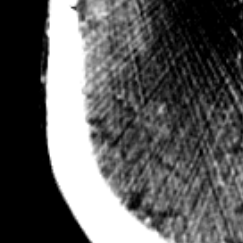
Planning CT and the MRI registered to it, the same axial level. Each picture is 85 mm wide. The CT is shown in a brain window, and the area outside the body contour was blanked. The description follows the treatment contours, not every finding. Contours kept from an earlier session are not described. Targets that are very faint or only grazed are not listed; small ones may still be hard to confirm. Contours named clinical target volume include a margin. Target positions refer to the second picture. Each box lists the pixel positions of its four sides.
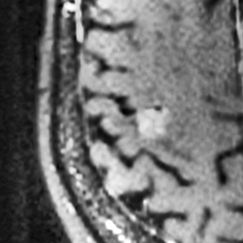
- There is a metastasis in the right precentral gyrus, 15 x 13 mm, at box left=135, top=110, right=168, bottom=144.